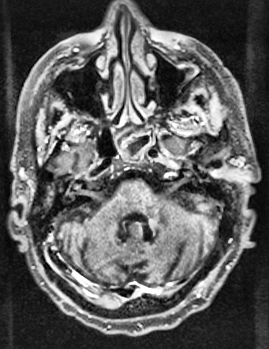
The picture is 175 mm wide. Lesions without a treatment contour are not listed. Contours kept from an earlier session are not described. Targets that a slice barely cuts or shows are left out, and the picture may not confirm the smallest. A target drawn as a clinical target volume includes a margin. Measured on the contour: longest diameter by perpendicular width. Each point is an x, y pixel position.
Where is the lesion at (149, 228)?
There is a tumor in the left cerebellar hemisphere, 15 x 14 mm.
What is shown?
Brain MRI, T1-weighted, axial image.